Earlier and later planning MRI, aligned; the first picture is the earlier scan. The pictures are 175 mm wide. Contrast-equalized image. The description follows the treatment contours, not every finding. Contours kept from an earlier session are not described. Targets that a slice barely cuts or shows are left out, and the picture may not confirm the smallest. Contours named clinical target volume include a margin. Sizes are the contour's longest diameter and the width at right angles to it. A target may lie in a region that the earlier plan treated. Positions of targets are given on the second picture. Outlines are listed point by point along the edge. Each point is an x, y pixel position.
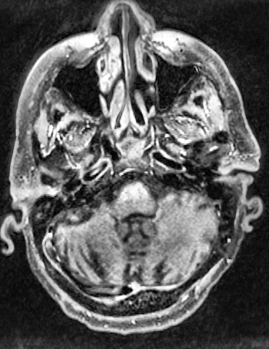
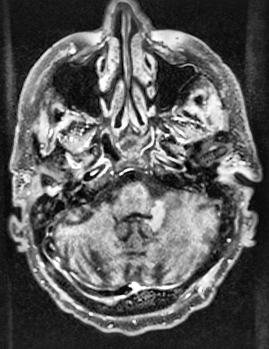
New target on the later scan: a tumor in the left cerebellar hemisphere, 20 x 13 mm, position outline 156,201 162,201 163,203 164,220 162,223 162,226 158,230 154,231 144,219 151,219 153,217 151,215 151,210 152,208 156,206 155,205. The earlier plan had no target at this site.